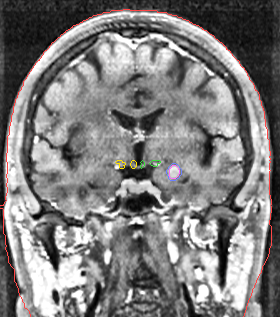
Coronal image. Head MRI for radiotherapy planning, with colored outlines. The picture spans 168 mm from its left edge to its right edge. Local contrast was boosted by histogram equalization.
- Magenta: the gross tumor volume (GTV) of a metastasis in the left temporal lobe.
- Blue: the planning target volume (PTV).
- Yellow: the right optic tract.
- Green: the left optic tract.
- Red: the external contour of the head.